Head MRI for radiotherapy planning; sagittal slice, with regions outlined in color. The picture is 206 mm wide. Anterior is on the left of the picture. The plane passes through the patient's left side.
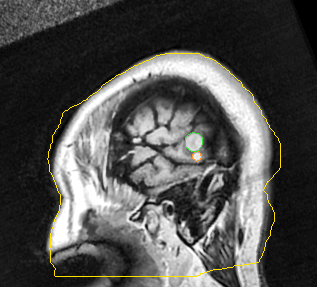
{"orange": "the gross tumor volume (GTV) of a metastasis in the left posterior temporal lobe", "green": "the gross tumor volume (GTV) of a metastasis in the left posterior temporal lobe", "yellow": "the external contour of the head"}